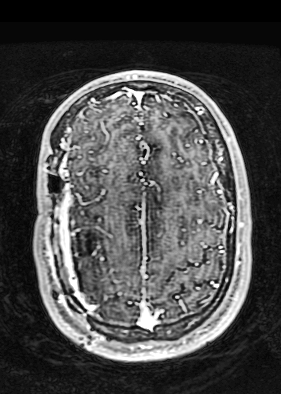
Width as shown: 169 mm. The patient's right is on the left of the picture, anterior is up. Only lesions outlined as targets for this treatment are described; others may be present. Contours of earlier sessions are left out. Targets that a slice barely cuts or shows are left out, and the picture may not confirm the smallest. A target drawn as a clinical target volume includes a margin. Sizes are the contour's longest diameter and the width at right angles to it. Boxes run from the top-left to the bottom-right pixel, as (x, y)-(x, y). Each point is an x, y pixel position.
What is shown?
Brain MRI, T1-weighted, axial image.
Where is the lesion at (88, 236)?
A tumor of 30 x 26 mm lies in the right frontoparietal region.